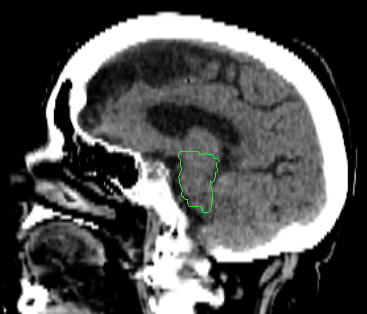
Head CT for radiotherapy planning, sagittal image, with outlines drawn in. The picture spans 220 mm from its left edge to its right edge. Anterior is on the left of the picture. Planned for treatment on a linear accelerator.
{"green": "the brainstem"}